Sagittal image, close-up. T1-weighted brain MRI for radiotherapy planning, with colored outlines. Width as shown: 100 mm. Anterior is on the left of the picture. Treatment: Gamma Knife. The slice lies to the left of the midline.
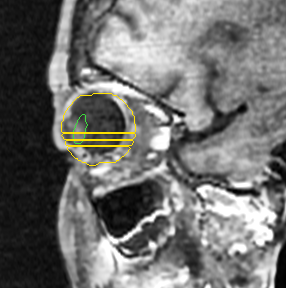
- Green: the left lens.
- Yellow: the left eye.